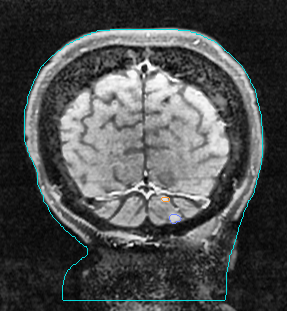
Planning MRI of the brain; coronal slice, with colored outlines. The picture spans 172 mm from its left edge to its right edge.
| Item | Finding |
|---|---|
| Orange | the gross tumor volume (GTV) of a metastasis in the left posterior fossa |
| Blue | the gross tumor volume (GTV) of a metastasis in the left cerebellar hemisphere |
| Cyan | the external contour of the head |